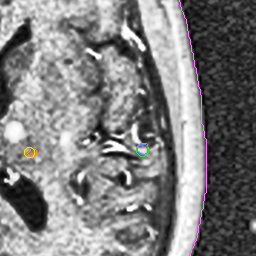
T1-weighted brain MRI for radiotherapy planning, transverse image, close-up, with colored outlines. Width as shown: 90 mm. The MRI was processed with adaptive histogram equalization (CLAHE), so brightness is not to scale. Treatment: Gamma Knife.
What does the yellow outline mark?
A prescription isodose surface of an earlier Gamma Knife session.
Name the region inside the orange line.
The contour of a metastasis in the left deep gray matter region, treated in an earlier session.
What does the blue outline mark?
The contour of a metastasis in the left temporoparietal region, treated in an earlier session.
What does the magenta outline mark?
The external contour of the head.
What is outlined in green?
A prescription isodose surface of an earlier Gamma Knife session.